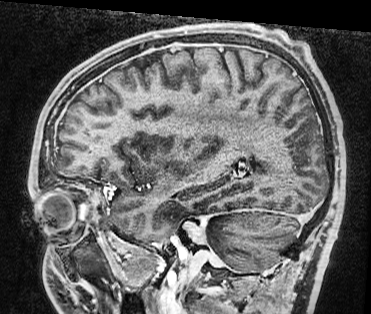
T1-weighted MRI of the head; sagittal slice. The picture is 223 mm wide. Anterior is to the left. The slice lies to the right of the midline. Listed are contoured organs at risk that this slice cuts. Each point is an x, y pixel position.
- Position of the right eye: (59, 212).